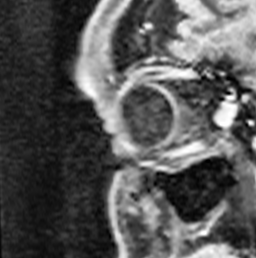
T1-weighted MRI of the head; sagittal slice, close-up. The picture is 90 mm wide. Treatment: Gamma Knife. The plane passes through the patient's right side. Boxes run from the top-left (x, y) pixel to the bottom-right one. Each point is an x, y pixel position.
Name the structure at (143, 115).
The right eye.
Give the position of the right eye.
box (99, 74) to (188, 158)
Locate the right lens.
box (118, 113) to (129, 128)